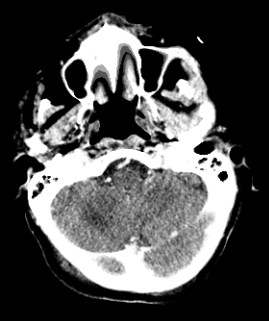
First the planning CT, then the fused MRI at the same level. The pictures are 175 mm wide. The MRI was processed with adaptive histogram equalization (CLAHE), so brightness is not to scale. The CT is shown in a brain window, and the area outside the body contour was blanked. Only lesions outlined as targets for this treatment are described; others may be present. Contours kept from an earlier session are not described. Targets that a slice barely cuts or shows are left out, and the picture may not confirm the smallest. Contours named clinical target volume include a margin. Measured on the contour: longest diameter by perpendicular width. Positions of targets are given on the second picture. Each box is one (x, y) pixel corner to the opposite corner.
Position of the brainstem: box (112, 166) to (141, 192).
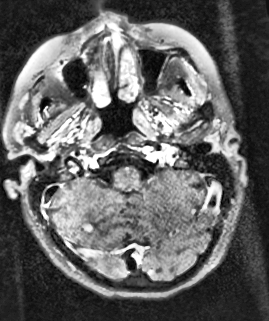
A metastasis on the left measures 5 mm; position: box (148, 270) to (154, 276).